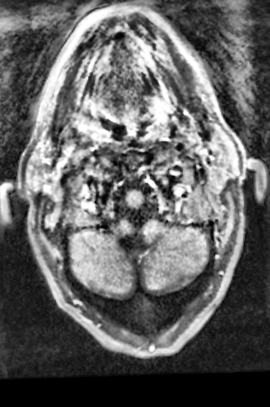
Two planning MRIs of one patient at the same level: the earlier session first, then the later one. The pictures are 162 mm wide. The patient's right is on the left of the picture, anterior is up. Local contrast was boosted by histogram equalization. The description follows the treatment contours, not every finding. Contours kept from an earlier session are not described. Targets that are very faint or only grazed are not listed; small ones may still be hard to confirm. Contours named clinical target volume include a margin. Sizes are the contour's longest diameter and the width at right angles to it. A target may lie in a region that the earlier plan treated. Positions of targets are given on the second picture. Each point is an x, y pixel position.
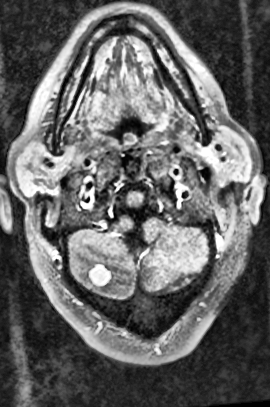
New target on the later scan: a metastasis in the right cerebellar hemisphere, 14 mm, position (100, 276). The earlier plan had no target at this site.